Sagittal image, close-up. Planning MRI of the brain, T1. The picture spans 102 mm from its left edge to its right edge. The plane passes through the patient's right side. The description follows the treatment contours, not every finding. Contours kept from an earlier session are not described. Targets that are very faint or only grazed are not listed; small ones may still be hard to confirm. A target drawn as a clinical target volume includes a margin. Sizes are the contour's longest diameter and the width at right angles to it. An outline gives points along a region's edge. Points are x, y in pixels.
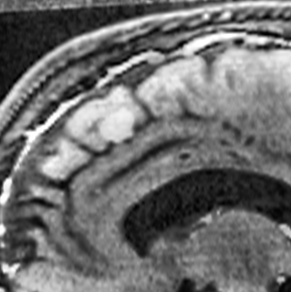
Findings: A metastasis in the right frontal lobe, 13 x 11 mm: outline 120,107 133,116 133,133 128,139 107,139 99,132 99,123.
Impression: Metastasis in the right frontal lobe.